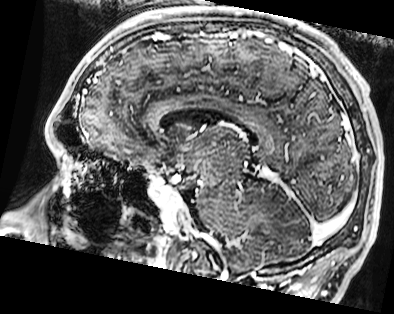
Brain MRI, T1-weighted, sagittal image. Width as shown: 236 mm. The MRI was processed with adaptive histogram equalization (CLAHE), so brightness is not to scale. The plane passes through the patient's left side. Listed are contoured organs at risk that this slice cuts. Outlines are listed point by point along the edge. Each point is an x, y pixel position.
- Brainstem: outline (206, 165) (231, 165) (238, 173) (233, 194) (238, 203) (239, 222) (233, 246) (228, 252) (219, 252) (216, 249) (212, 242) (212, 234) (204, 226) (199, 215) (198, 195) (204, 184).
- Left optic tract: outline (201, 162) (201, 167) (200, 168) (200, 169) (198, 169) (198, 166) (199, 165) (199, 163).